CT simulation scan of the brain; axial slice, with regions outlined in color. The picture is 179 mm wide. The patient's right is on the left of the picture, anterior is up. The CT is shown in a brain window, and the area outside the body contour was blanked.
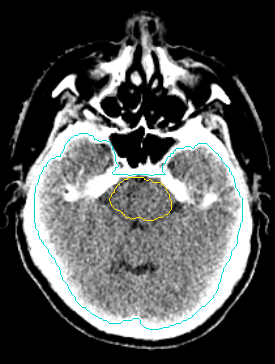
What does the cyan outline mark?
The brain.
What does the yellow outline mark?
The brainstem.